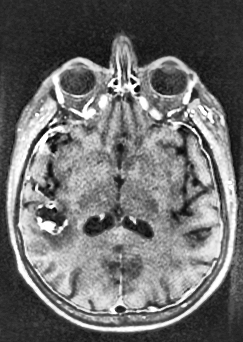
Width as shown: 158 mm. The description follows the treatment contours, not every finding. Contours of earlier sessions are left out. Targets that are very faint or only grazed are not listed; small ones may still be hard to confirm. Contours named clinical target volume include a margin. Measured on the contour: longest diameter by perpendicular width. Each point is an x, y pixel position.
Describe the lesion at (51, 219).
There is a metastasis in the right temporal lobe, 23 x 18 mm.
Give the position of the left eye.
(168, 78)
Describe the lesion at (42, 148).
There is a metastasis in the right temporal lobe, 13 x 11 mm.
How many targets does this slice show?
Two.